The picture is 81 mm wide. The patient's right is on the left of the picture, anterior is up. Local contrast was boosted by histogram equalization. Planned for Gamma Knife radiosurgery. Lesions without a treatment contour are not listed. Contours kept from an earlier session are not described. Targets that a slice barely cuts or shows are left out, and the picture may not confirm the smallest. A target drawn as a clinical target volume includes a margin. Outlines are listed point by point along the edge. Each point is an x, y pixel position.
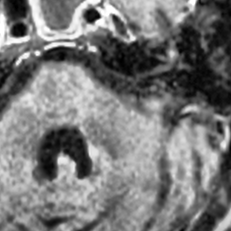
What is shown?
Planning MRI of the brain, T1, axial image, close-up.
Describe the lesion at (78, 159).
A tumor in the left cerebellar hemisphere measures 11 x 7 mm.